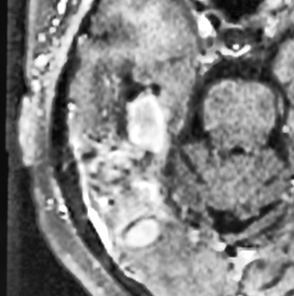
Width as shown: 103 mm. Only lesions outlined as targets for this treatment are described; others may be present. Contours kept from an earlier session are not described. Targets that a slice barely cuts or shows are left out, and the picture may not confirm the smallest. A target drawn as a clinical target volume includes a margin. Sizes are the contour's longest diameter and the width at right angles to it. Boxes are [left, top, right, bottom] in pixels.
T1-weighted brain MRI for radiotherapy planning; axial slice, close-up. There is a surgical cavity in the right temporal region, 70 x 33 mm, at box [76, 53, 171, 252]. Brainstem: box [199, 81, 280, 152].